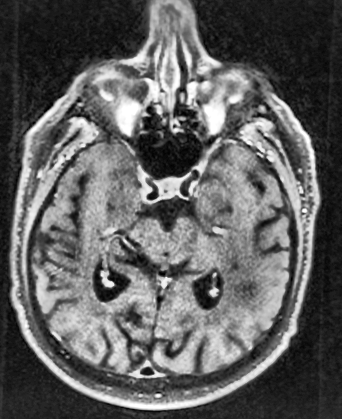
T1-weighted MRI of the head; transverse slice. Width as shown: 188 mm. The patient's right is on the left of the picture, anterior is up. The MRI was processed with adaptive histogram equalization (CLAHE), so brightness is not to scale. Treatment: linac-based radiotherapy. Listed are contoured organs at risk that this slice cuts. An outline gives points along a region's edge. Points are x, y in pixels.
- Position of the brainstem: outline 180,214 189,214 206,230 217,232 214,243 179,262 155,262 122,240 131,226 148,215 162,217 170,228.